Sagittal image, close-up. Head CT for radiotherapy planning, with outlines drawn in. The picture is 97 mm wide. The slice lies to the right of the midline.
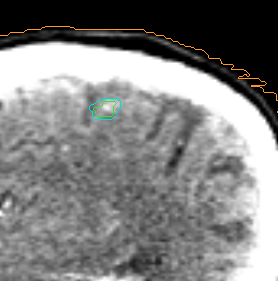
{"green": "the gross tumor volume (GTV) of a metastasis in the right frontal lobe", "cyan": "the planning target volume (PTV)", "orange": "the external contour of the head"}